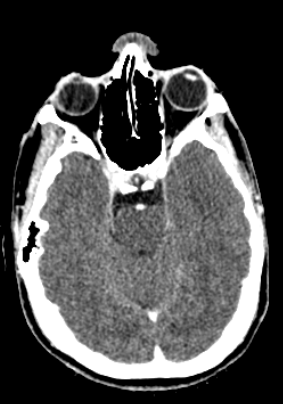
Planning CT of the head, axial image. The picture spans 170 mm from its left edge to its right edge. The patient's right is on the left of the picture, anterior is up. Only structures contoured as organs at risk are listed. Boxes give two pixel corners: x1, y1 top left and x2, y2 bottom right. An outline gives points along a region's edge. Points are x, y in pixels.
The right eye is at box x1=56 y1=74 x2=99 y2=116. The brainstem is at box x1=111 y1=207 x2=164 y2=255. The left lens is at box x1=184 y1=72 x2=198 y2=81. Position of the left optic nerve: outline 181,120 183,120 183,123 182,124 181,130 175,138 174,151 173,152 170,152 171,137 173,136 173,133 175,131 176,126 181,121.